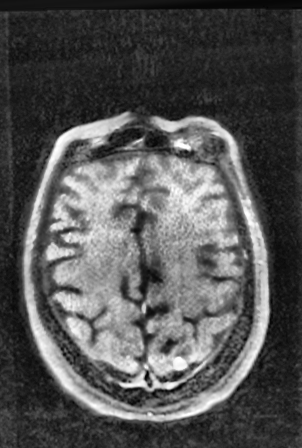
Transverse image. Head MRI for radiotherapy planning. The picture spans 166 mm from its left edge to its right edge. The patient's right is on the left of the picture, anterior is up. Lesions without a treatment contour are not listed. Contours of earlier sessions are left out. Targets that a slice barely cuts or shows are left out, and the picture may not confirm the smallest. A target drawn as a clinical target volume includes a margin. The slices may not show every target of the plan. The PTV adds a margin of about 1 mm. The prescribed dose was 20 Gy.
In the left frontal lobe, a metastasis of 9 mm.
One target was outlined. Target: a metastasis in the left frontal lobe, 8 x 9 x 10 mm (transverse, anteroposterior, craniocaudal), 0.31 mL.